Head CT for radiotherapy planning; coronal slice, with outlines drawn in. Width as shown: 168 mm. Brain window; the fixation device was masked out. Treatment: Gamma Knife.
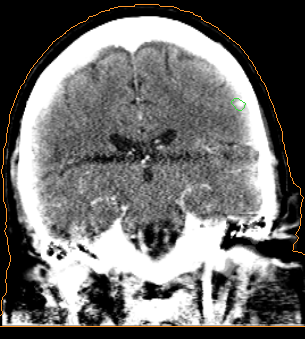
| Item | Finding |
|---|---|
| Green | the gross tumor volume (GTV) of a metastasis in the left supramarginal gyrus |
| Orange | the external contour of the head |